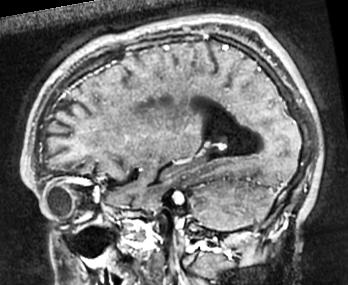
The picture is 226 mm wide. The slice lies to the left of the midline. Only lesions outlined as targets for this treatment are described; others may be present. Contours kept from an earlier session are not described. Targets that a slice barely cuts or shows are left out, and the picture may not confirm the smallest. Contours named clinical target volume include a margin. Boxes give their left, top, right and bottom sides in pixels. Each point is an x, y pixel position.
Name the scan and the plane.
Sagittal image. T1-weighted MRI of the head.
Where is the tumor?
A tumor in the region of the left internal auditory canal and cerebellopontine angle measures 10 x 7 mm; position: box left=173, top=190, right=185, bottom=204.